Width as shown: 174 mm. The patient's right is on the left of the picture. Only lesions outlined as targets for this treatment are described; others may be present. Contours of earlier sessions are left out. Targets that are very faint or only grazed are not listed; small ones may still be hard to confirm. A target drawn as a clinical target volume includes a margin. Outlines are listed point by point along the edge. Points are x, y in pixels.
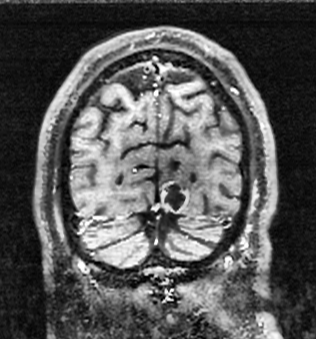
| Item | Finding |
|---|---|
| Study | Coronal image. Planning MRI of the brain, T1 |
| Target | metastasis on the left, 19 mm, outline 169,181 179,182 185,188 191,188 189,203 181,214 172,214 161,205 161,187 |